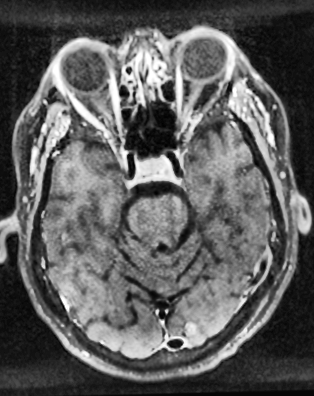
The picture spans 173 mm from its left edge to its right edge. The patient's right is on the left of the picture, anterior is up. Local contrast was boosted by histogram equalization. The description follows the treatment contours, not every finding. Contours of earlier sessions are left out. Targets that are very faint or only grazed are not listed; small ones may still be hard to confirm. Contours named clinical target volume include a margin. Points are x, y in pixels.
Transverse image. Brain MRI, T1-weighted. A metastasis on the left measures 9 x 8 mm; position: (191, 329).